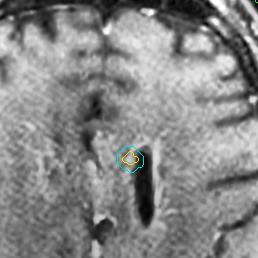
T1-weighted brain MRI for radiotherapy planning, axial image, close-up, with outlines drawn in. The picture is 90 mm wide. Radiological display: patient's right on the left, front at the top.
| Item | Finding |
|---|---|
| Yellow | the gross tumor volume (GTV) of a metastasis in or next to the ventricles |
| Cyan | the planning target volume (PTV) |
| Green | the external contour of the head |